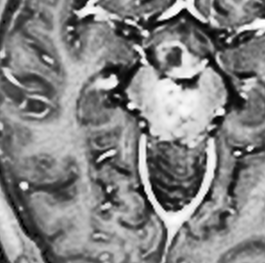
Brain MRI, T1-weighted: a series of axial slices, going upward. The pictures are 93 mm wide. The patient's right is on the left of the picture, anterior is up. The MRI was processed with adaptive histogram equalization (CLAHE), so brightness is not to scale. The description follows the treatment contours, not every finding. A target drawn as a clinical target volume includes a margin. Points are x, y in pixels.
Axial: 15 mm across and 29 mm from front to back, (177, 98).
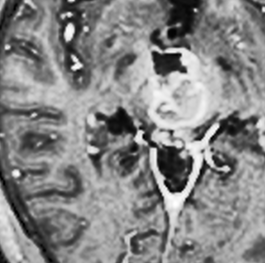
Axial: 20 mm across and 30 mm from front to back, (179, 99).
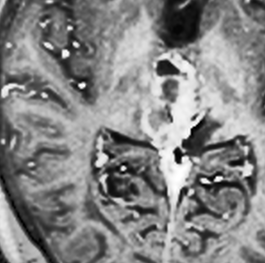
Axial: 24 mm across and 33 mm from front to back.
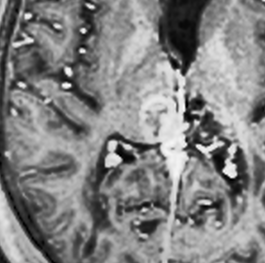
Axial: 18 mm across and 19 mm from front to back, (167, 115).
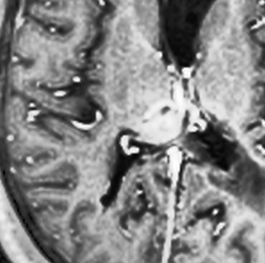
Axial: 12 mm across and 14 mm from front to back, (159, 116).
- The tumor measures 26 mm from side to side, 38 mm from front to back and 35 mm in height, with a volume of 10.8 mL.
- The target touches the contour of the brainstem.